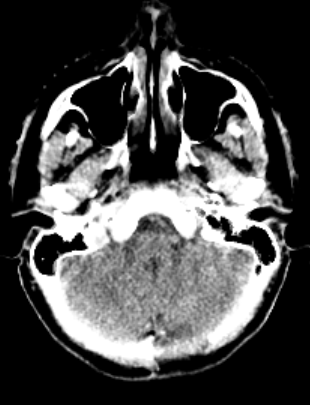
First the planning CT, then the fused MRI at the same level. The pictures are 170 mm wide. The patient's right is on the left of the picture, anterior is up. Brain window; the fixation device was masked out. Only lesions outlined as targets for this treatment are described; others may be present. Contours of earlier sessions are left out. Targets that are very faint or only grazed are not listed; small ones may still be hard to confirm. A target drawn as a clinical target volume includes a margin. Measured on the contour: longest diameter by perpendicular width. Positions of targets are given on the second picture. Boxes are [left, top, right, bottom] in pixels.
Brainstem: box [133, 231, 174, 264].
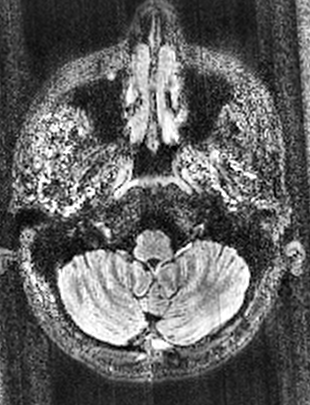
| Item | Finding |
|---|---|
| Target | metastasis in the right cerebellar hemisphere, 5 mm, box [108, 284, 116, 291] |